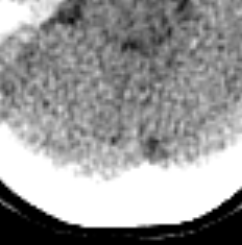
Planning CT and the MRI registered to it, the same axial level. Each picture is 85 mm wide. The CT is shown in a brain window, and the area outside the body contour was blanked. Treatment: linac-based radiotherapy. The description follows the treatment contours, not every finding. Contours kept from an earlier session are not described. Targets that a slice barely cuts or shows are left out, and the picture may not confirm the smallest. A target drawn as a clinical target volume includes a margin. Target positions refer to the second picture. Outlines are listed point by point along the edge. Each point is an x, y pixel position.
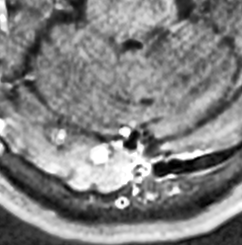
A metastasis in the right occipital lobe, 8 x 6 mm: outline (103, 139) (109, 145) (109, 160) (97, 162) (93, 153).